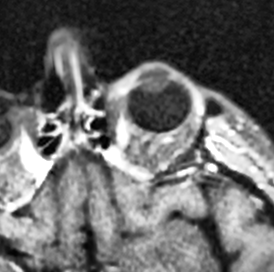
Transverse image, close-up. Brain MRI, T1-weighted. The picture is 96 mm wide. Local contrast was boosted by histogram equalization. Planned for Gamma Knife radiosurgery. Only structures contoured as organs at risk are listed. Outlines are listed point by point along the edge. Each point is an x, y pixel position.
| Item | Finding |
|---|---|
| Right optic nerve | outline 7,173 16,174 23,182 28,189 26,198 21,198 10,183 5,180 |
| Left eye | outline 152,63 179,68 195,91 192,119 167,138 137,133 120,108 124,82 |
| Left lens | outline 149,76 161,76 167,82 160,87 148,87 144,85 144,79 |
| Left optic nerve | outline 148,137 156,137 158,140 155,155 149,162 144,162 142,154 |